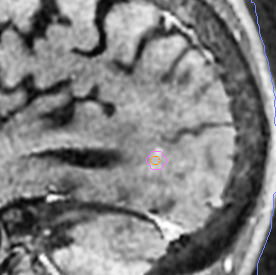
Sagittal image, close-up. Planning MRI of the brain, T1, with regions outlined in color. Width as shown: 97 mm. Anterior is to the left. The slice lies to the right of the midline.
- Orange: the gross tumor volume (GTV) of a metastasis in the right temporal lobe.
- Magenta: the planning target volume (PTV).
- Blue: the external contour of the head.